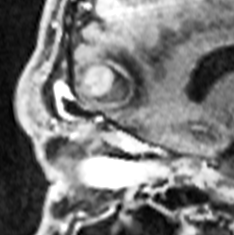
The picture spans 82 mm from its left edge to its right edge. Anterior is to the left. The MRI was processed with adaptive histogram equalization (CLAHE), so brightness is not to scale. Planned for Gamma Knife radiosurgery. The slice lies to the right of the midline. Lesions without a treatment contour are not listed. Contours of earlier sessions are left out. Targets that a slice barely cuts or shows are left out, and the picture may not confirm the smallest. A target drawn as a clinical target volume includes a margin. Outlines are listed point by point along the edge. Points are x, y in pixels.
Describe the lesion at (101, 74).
There is a metastasis in the right frontal lobe, 13 x 10 mm.
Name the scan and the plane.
Brain MRI, T1-weighted, sagittal image, close-up.